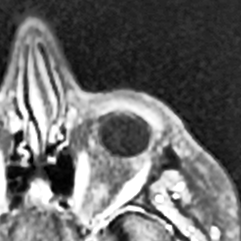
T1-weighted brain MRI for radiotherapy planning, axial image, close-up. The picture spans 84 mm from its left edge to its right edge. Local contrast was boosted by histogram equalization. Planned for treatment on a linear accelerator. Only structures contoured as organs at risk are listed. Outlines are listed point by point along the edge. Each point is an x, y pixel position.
{"left eye": "outline (115, 98) (140, 101) (157, 121) (154, 151) (126, 168) (103, 163) (89, 142) (94, 112)"}